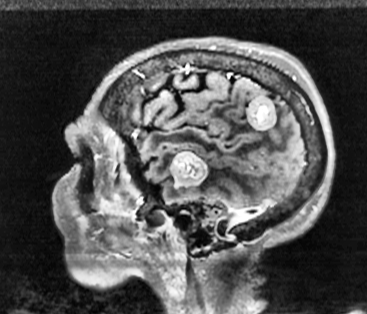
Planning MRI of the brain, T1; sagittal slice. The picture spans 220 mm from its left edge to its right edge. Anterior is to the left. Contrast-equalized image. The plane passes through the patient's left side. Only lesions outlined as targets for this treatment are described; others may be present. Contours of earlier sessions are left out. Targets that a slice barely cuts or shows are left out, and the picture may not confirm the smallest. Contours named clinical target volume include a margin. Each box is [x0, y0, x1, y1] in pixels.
A metastasis in the left temporal lobe measures 25 x 23 mm; position: box [171, 152, 207, 189]. A metastasis in the left parietal lobe, 23 x 18 mm: box [246, 95, 277, 132].